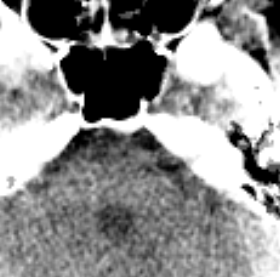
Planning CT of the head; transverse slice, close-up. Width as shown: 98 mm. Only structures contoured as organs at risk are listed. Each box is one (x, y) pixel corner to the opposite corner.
Brainstem: box (58, 140) to (174, 211).